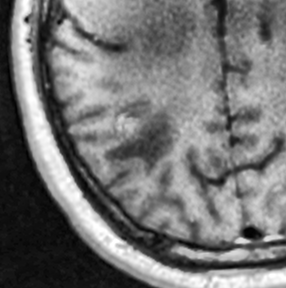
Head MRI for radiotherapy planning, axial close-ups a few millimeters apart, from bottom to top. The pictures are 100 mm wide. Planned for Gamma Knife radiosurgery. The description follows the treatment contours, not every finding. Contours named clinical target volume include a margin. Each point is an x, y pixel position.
Axial: 9 mm across and 8 mm from front to back, (125, 125).
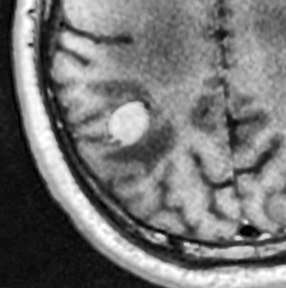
Axial: 14 mm across and 15 mm from front to back.
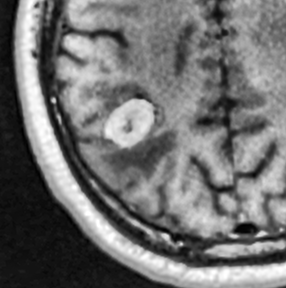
Axial: 18 mm across and 17 mm from front to back.
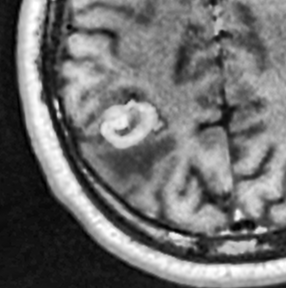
Axial: 20 mm across and 16 mm from front to back, (122, 126).
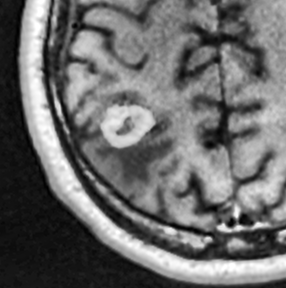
Axial: 18 mm across and 14 mm from front to back.
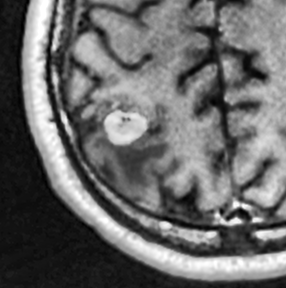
Axial: 14 mm across and 11 mm from front to back, (121, 128).
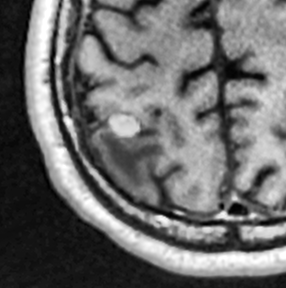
Axial: 9 mm across and 6 mm from front to back, (122, 125).
Target: a metastasis in the right posterior parietal lobe, 21 x 17 x 20 mm (transverse, anteroposterior, craniocaudal), 3.0 mL.